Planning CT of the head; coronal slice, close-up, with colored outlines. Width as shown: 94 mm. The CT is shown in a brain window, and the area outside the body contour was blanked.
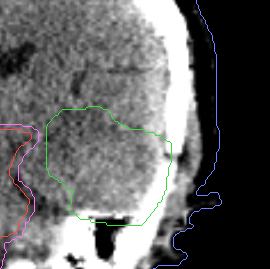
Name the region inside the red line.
The brainstem.
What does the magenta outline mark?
The planning risk volume of the brainstem, which adds a margin to it.
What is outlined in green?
The clinical target volume in the left temporal lobe.
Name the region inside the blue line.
The external contour of the head.